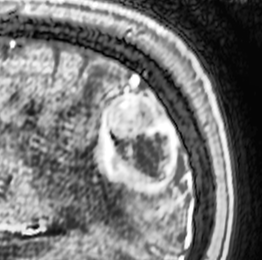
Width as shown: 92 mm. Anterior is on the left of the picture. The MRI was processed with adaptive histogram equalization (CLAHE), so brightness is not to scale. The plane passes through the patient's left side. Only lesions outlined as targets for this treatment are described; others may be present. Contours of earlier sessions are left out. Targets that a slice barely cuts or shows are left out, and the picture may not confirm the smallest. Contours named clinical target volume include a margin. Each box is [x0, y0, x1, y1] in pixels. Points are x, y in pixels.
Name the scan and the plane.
Sagittal image, close-up. T1-weighted brain MRI for radiotherapy planning.
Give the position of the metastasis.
There is a metastasis in the left parietal lobe, 37 x 30 mm, at box [96, 90, 179, 193].